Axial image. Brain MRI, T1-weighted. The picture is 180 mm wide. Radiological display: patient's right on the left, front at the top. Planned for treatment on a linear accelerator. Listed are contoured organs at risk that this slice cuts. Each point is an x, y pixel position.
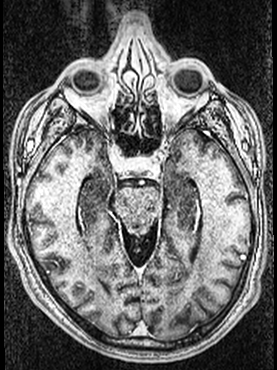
- The left eye is at (186, 83).
- Position of the right eye: (89, 83).
- The brainstem is at (144, 213).